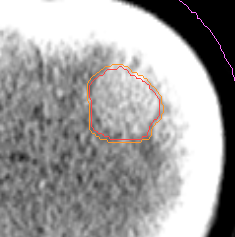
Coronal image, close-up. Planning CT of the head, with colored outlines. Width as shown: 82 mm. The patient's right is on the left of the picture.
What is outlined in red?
The gross tumor volume (GTV) of a metastasis in the left precuneus.
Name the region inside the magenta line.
The external contour of the head.
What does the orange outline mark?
The combined planning target volume of several targets.